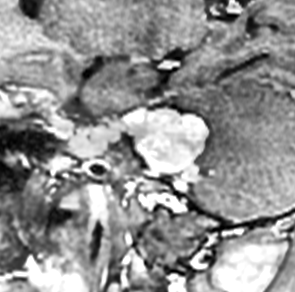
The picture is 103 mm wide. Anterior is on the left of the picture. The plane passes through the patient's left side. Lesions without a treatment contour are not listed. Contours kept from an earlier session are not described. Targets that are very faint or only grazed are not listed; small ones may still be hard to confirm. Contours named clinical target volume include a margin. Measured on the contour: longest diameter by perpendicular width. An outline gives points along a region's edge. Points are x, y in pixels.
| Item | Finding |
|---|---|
| Study | T1-weighted MRI of the head, sagittal image, close-up |
| Target | tumor on the left, 37 x 27 mm, outline (135, 107) (168, 110) (203, 122) (203, 147) (191, 185) (174, 191) (168, 187) (168, 179) (151, 179) (131, 152) (131, 138) (109, 130) (107, 122) |